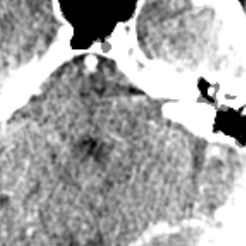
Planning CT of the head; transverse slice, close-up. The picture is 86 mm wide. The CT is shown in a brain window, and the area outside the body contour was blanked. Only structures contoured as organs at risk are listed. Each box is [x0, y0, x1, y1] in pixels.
The brainstem is at box [39, 70, 142, 144].